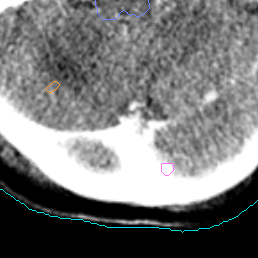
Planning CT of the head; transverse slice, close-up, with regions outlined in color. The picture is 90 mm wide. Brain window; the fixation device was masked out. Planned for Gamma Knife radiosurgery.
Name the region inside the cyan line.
The external contour of the head.
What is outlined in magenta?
The gross tumor volume (GTV) of a metastasis on the left.
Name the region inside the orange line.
The gross tumor volume (GTV) of a metastasis in the right cerebellar hemisphere.
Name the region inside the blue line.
The brainstem.